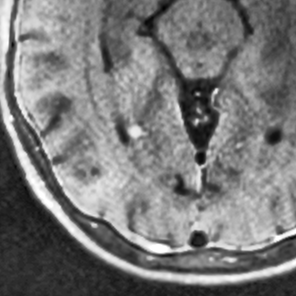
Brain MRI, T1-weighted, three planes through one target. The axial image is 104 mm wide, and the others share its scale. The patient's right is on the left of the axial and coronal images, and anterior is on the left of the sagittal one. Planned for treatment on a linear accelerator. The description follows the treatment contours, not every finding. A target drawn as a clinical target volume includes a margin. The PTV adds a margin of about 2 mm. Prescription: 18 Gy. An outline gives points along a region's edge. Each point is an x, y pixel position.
Axial: 5 mm across and 4 mm from front to back, outline (130, 127) (139, 127) (142, 130) (141, 135) (132, 139) (128, 133).
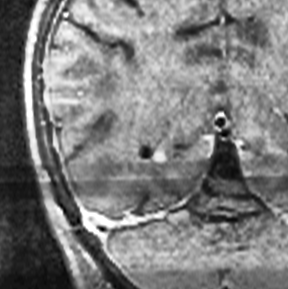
Coronal: 5 mm wide and 5 mm high.
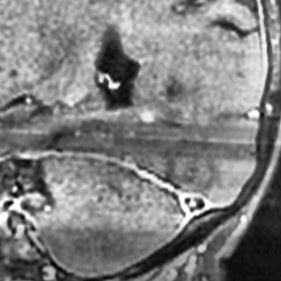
Sagittal: 5 mm from front to back and 5 mm high, outline (144, 109) (155, 112) (155, 121) (149, 125) (141, 124).
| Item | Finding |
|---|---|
| Target | metastasis in the right temporal lobe, 5 x 5 x 5 mm, 0.06 mL |